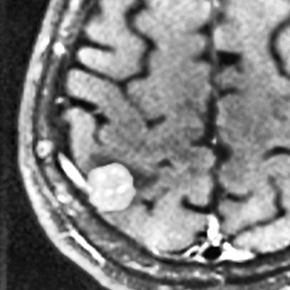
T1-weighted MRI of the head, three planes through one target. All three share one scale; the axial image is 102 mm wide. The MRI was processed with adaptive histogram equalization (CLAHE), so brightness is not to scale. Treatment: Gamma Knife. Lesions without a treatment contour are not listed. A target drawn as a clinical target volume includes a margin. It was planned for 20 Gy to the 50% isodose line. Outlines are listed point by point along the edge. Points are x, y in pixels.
Axial: 16 mm across and 17 mm from front to back, outline (112, 162) (134, 175) (135, 194) (120, 209) (100, 209) (91, 201) (91, 173).
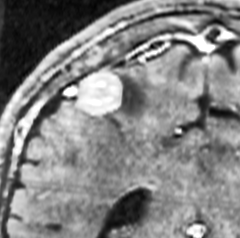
Coronal: 17 mm wide and 15 mm high.
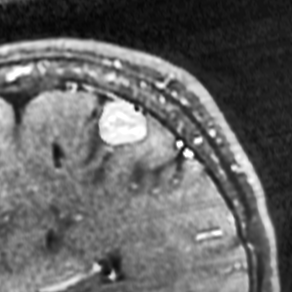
Sagittal: 16 mm from front to back and 15 mm high, outline (113, 100) (131, 102) (141, 114) (144, 132) (138, 139) (111, 143) (100, 137) (99, 115) (103, 105).
- Target: a metastasis in the right parietal lobe, 18 x 17 x 16 mm (transverse, anteroposterior, craniocaudal), 2.0 mL.